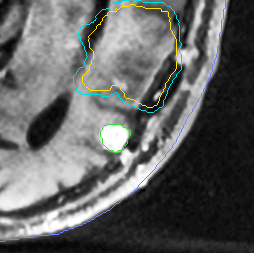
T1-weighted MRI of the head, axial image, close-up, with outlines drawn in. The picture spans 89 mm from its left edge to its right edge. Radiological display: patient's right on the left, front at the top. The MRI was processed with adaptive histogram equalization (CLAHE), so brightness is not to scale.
- Green: the gross tumor volume (GTV) of a metastasis in the left occipital lobe.
- Cyan: the planning target volume (PTV) from an earlier plan.
- Yellow: the clinical target volume (CTV) from an earlier plan.
- Blue: the external contour of the head.